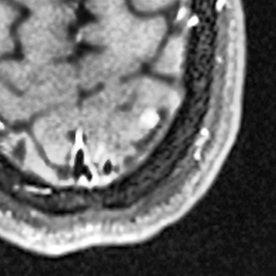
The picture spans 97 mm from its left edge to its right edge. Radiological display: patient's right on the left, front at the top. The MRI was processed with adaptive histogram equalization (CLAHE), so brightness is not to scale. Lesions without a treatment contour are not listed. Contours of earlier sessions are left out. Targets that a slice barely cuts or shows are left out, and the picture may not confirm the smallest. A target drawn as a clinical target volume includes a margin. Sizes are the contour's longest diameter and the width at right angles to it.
T1-weighted brain MRI for radiotherapy planning, transverse image, close-up. There is a metastasis in the left frontoparietal region, 6 x 3 mm. In the left frontal lobe, a metastasis of 7 x 6 mm.